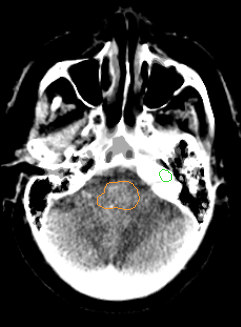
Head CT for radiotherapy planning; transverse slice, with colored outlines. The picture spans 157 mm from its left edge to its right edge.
{"green": "the left cochlea", "orange": "the brainstem"}